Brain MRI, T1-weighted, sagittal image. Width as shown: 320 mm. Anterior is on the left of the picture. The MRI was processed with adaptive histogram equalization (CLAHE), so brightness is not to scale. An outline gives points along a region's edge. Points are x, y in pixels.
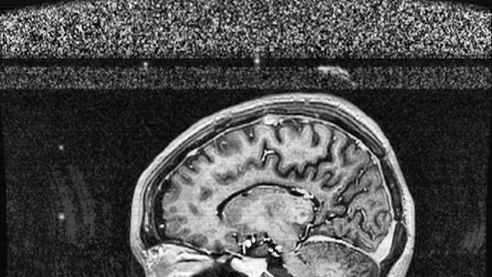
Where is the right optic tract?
outline (264, 232) (267, 232) (268, 235) (262, 235)
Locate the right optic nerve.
outline (223, 253) (229, 253) (231, 255) (229, 258) (220, 258) (217, 260) (217, 257)
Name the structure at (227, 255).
The right optic nerve.